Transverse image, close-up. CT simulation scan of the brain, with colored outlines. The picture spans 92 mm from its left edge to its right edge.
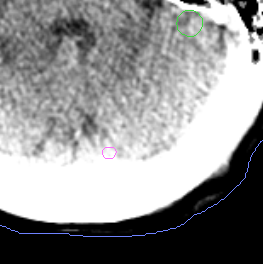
- Magenta: the gross tumor volume (GTV) of a metastasis in the left posterior fossa.
- Green: the prescription isodose surface of an earlier Gamma Knife session (18 Gy, 70% line).
- Blue: the external contour of the head.